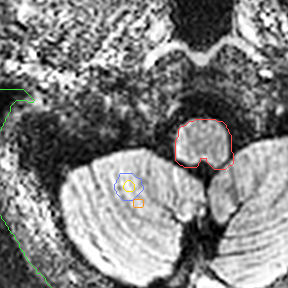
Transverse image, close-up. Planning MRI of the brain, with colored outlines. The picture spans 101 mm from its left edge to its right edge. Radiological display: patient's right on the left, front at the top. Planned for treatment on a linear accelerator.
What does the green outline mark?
The external contour of the head.
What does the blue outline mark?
The planning target volume (PTV).
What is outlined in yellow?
The gross tumor volume (GTV) of a metastasis in the right cerebellar hemisphere.
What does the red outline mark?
The brainstem.
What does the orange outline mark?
The planning target volume (PTV).